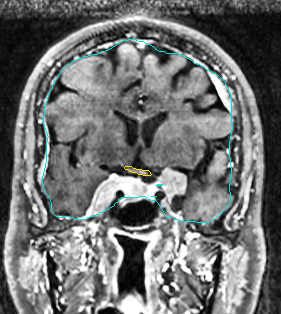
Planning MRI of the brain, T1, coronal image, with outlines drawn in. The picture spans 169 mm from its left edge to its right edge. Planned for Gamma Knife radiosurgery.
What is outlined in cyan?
The brain.
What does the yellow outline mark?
The optic chiasm.